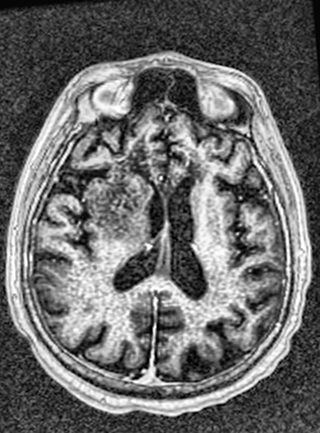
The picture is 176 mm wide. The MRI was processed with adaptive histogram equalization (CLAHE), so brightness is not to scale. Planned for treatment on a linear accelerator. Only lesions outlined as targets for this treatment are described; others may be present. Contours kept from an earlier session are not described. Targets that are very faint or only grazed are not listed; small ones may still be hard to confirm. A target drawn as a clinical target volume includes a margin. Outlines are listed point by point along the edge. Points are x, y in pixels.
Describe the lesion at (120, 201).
A clinical target volume on the right measures 64 x 39 mm.
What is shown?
Brain MRI, T1-weighted, axial image.